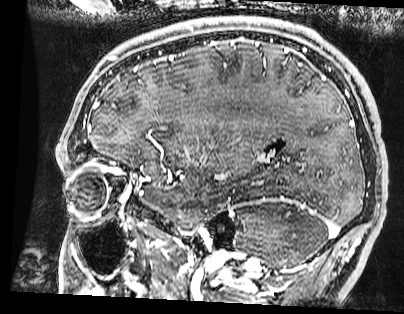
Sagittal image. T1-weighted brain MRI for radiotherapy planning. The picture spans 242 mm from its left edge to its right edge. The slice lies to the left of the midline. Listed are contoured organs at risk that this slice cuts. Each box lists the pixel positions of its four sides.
Findings: The left lens is at box left=72, top=182, right=81, bottom=199.